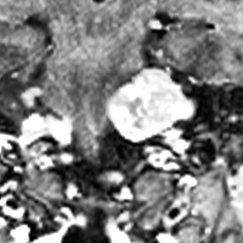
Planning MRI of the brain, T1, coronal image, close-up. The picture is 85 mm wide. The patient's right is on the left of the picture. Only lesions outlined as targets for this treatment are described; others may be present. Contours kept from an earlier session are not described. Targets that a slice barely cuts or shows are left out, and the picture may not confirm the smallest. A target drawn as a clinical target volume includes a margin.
Findings: A tumor on the left measures 31 x 27 mm.
Impression: Tumor on the left.